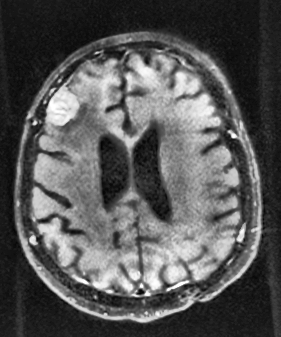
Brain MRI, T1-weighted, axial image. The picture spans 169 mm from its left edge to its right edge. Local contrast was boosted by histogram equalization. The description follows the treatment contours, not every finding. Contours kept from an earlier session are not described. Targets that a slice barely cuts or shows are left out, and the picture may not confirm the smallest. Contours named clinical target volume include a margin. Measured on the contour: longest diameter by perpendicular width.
Findings: A metastasis in the right frontal lobe measures 23 x 19 mm.
Impression: Metastasis in the right frontal lobe.